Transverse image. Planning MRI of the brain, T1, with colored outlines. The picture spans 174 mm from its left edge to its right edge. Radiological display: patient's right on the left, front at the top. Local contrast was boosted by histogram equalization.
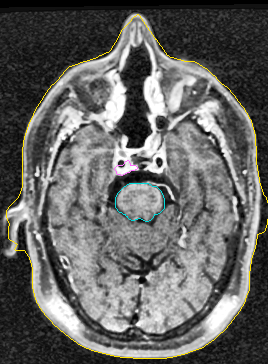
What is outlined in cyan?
The brainstem.
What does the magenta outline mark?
The gross tumor volume (GTV) of a tumor at the right skull base.
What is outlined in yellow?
The external contour of the head.